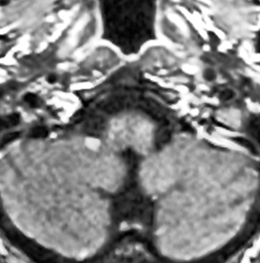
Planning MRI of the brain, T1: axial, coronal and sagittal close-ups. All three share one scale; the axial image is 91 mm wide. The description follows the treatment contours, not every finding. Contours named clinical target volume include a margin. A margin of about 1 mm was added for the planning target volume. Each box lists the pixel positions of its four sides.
Axial: 5 mm across and 4 mm from front to back, box left=87, top=135, right=101, bottom=147.
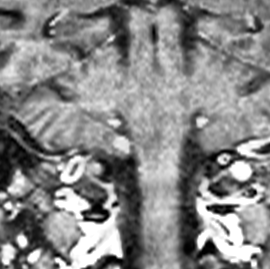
Coronal: 6 mm wide and 7 mm high, box left=116, top=136, right=132, bottom=156.
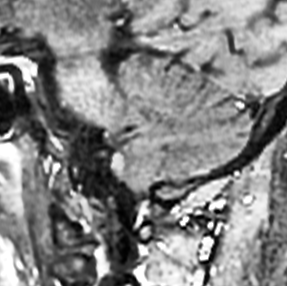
Sagittal: 4 mm from front to back and 7 mm high, box left=109, top=154, right=121, bottom=173.
{"target": "metastasis in the right cerebellopontine region, 6 x 4 x 7 mm, 0.08 mL", "nearby organ at risk": "brainstem, 2 mm away"}